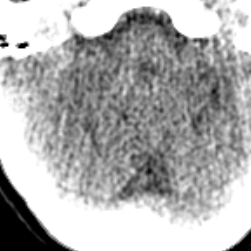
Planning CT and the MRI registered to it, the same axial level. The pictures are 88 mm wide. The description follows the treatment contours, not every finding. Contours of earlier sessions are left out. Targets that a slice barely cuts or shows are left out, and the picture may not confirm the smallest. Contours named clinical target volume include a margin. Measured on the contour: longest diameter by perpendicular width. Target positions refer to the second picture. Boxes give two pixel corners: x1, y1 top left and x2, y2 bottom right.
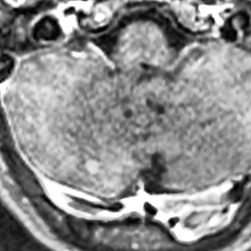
A metastasis in the right cerebellar hemisphere measures 4 mm; position: box x1=24 y1=113 x2=33 y2=122. A metastasis in the right cerebellar hemisphere measures 5 mm; position: box x1=87 y1=158 x2=98 y2=172.